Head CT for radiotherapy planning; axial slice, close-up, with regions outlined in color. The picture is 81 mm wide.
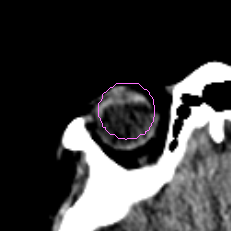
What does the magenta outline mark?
The right eye.